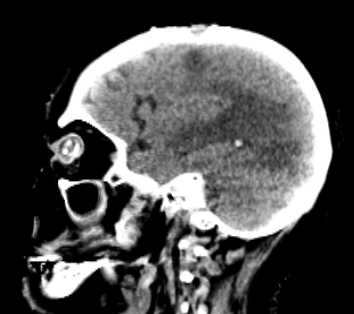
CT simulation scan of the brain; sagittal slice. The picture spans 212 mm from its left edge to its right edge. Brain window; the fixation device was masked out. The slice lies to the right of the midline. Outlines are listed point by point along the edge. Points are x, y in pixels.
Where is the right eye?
outline 65,135 76,135 81,138 81,142 85,146 84,153 81,154 83,156 79,156 72,161 60,161 57,143